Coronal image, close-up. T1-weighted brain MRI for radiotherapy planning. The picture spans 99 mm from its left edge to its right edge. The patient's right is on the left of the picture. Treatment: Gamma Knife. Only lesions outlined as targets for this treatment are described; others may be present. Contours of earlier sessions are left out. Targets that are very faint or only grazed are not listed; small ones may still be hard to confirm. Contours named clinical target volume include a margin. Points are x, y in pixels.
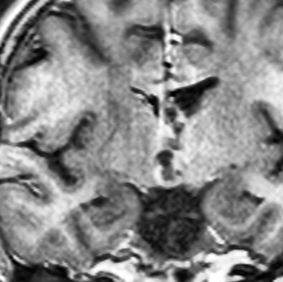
- A tumor measures 17 x 15 mm; position: (168, 170).